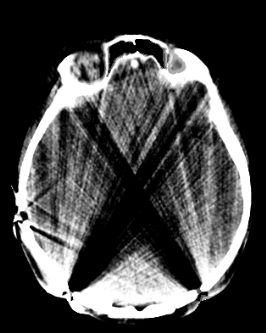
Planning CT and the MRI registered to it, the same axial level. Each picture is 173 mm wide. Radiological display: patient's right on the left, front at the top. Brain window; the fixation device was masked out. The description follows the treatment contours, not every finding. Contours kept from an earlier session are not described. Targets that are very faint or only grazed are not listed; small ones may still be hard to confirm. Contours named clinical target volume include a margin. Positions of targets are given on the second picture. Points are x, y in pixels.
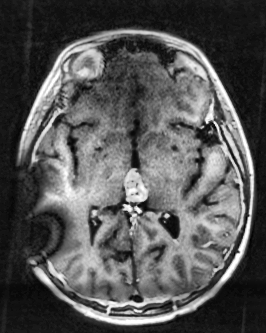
A tumor in or next to the ventricles measures 25 x 15 mm; position: (136, 192).